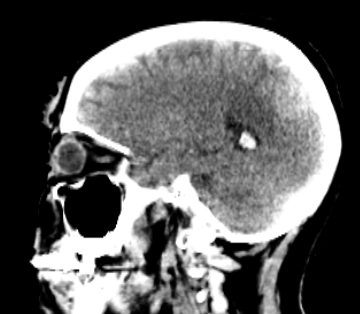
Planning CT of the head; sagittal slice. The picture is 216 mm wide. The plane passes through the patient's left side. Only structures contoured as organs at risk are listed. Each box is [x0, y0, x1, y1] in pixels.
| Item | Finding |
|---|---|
| Left optic nerve | box [96, 156, 111, 161] |
| Left eye | box [52, 143, 80, 175] |